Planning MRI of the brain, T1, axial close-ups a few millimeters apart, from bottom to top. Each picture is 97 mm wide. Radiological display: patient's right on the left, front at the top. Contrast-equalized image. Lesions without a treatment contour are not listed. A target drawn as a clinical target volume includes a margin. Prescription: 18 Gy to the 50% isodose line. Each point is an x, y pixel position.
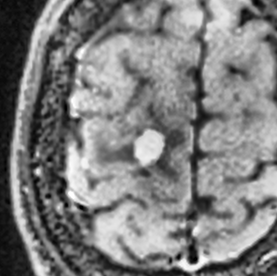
Axial: 9 mm across and 9 mm from front to back, (151, 142).
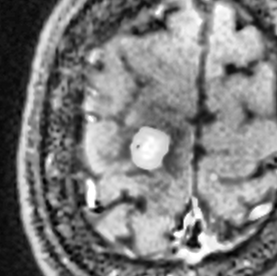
Axial: 14 mm across and 14 mm from front to back, (150, 145).
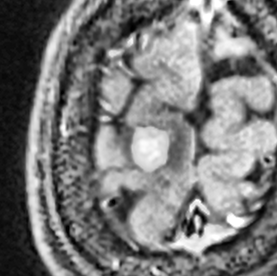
Axial: 14 mm across and 16 mm from front to back, (151, 145).
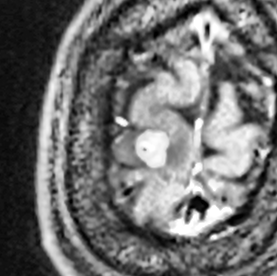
Axial: 13 mm across and 14 mm from front to back, (152, 145).
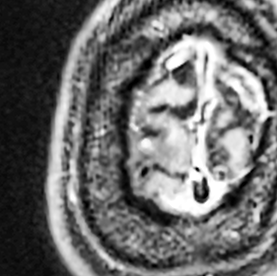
Axial: 9 mm across and 9 mm from front to back, (153, 145).
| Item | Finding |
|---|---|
| Target | metastasis in the right frontal lobe, 15 x 16 x 15 mm, 1.7 mL |